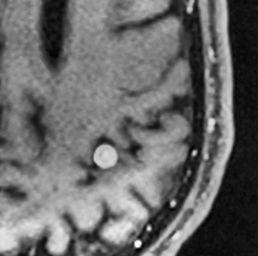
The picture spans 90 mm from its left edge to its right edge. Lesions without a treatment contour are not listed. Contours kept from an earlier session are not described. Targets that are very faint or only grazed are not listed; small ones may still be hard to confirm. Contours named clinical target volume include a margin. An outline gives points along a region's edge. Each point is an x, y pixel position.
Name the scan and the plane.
T1-weighted brain MRI for radiotherapy planning; transverse slice, close-up.
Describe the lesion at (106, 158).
In the left parietal lobe, a metastasis of 9 mm.